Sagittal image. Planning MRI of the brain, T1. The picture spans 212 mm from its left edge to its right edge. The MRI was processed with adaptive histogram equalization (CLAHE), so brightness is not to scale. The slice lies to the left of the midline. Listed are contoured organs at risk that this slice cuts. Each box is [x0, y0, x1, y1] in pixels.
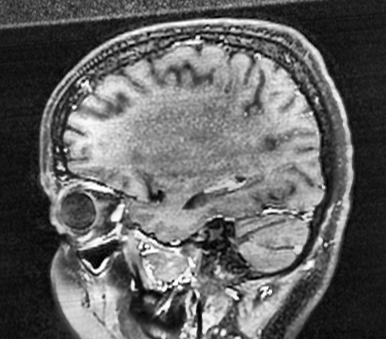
- Position of the left lens: box [61, 210, 69, 224].